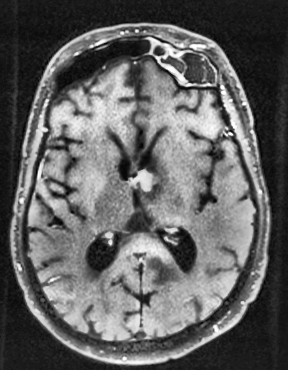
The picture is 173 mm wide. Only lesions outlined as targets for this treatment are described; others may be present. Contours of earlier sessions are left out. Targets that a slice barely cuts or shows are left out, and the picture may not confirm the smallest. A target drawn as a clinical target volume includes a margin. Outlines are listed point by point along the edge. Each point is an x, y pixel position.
T1-weighted MRI of the head; axial slice. A tumor in or next to the ventricles measures 14 mm; position: outline 139,171 147,171 154,177 149,191 145,191 139,182 135,185 132,184 139,174.